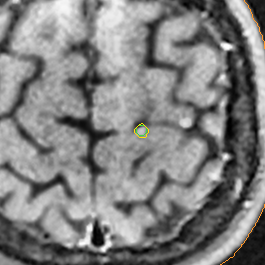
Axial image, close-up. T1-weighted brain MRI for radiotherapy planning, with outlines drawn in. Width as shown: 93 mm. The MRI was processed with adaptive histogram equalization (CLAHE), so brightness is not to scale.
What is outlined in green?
The prescription isodose surface of an earlier Gamma Knife session (18 Gy, 85% line).
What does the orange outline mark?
The external contour of the head.
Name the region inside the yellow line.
The contour of a metastasis in the left frontal lobe, treated in an earlier session.